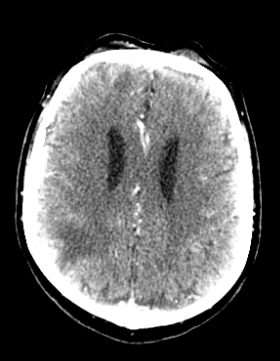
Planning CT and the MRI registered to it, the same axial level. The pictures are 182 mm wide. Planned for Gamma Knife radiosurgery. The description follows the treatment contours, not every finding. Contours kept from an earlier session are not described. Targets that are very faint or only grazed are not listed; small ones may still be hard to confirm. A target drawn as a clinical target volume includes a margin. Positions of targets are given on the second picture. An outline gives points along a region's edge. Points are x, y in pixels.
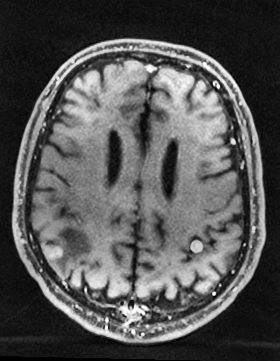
Findings: A metastasis in the right parietal lobe, 14 x 11 mm: outline 45,246 52,247 61,246 65,251 64,257 55,262 48,261 43,253 43,249. A metastasis in the left parietal lobe measures 9 mm; position: outline 196,241 203,243 204,246 203,252 199,254 195,254 190,250 190,246 192,243.